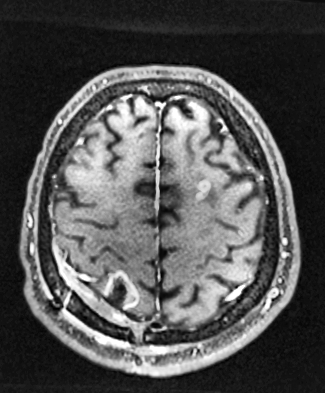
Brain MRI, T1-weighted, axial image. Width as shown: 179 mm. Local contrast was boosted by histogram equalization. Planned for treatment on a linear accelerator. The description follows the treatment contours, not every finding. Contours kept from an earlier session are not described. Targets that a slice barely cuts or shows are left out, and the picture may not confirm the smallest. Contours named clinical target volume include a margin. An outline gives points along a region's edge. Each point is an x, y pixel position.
- A metastasis in the right parietal lobe, 23 x 22 mm: outline (116, 272) (126, 272) (140, 292) (140, 304) (130, 310) (112, 311) (101, 300) (106, 279).